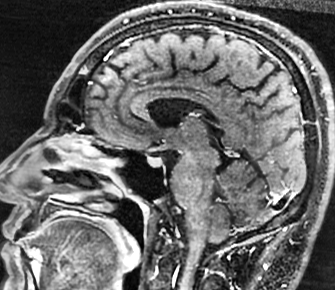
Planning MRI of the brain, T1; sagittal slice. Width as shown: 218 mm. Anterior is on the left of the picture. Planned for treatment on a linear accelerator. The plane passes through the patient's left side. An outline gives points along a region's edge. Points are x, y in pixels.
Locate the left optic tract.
outline 164,144 170,146 168,149 158,149
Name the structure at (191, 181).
The brainstem.
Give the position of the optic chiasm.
outline 151,147 154,149 160,149 160,151 156,151 155,152 148,151